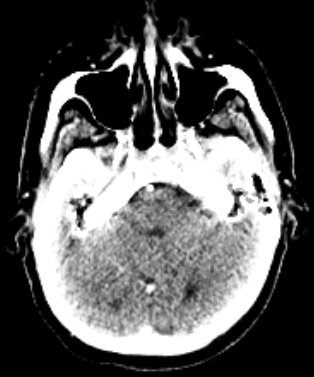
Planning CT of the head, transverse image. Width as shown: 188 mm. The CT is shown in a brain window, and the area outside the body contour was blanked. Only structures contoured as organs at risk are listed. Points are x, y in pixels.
{"brainstem": "(152, 208)"}